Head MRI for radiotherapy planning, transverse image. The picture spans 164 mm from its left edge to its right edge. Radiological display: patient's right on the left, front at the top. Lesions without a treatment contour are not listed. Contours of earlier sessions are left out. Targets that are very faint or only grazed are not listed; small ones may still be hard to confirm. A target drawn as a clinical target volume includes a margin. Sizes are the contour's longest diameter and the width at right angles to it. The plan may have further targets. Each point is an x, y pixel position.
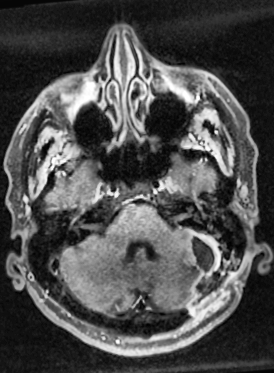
A resection cavity in the left cerebellar hemisphere measures 45 x 24 mm; position: (204, 251).
Findings: One target was outlined. The surgical cavity in the left cerebellar hemisphere measures 31 mm from side to side, 50 mm from front to back and 38 mm in height, with a volume of 15.1 mL.